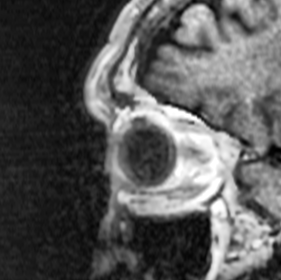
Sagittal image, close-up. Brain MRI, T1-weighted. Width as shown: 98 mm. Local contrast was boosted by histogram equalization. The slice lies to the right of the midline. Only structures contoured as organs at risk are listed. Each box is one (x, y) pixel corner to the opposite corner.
Right eye: box (109, 123) to (179, 192). Position of the right optic nerve: box (186, 151) to (196, 164).